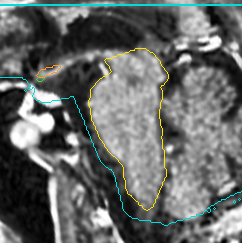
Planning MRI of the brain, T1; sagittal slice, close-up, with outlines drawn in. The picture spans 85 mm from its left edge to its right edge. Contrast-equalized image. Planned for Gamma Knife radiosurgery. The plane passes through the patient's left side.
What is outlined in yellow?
The brainstem.
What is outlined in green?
The left optic nerve.
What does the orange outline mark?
The optic chiasm.
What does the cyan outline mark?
The brain.